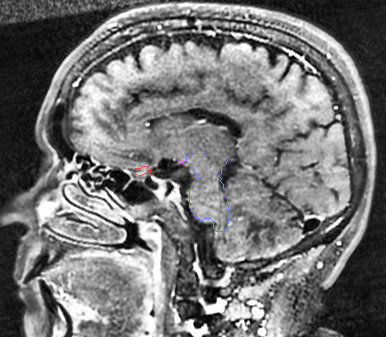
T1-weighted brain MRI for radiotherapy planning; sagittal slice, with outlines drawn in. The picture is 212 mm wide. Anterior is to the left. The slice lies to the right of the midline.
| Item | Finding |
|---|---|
| Red | the right optic nerve |
| Blue | the brainstem |
| Magenta | the right optic tract |